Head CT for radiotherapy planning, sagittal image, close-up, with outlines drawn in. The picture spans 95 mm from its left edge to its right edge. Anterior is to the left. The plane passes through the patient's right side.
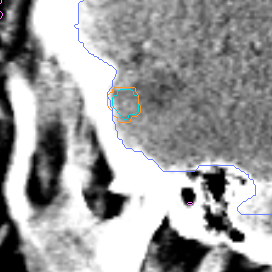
{"cyan": "the gross tumor volume (GTV) of a metastasis in the right temporal lobe", "orange": "the planning target volume (PTV)", "magenta": "the external contour of the head", "blue": "the brain"}